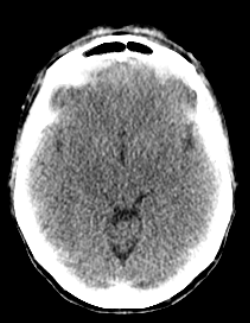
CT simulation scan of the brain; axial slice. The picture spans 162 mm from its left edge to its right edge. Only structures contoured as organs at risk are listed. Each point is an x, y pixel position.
- The brainstem is at (123, 187).